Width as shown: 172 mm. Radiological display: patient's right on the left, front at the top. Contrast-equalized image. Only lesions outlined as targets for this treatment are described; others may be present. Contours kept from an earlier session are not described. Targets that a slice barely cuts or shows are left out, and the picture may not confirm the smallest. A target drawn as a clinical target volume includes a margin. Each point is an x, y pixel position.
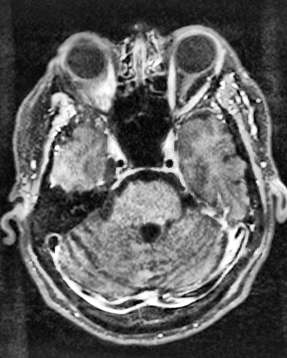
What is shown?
T1-weighted brain MRI for radiotherapy planning; transverse slice.
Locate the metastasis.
A metastasis in the cerebellar vermis measures 9 x 7 mm; position: (145, 275).